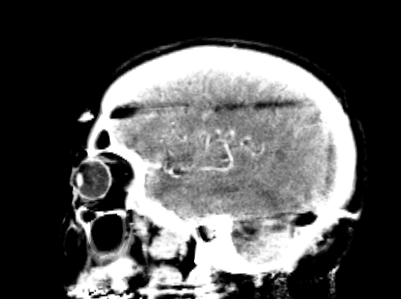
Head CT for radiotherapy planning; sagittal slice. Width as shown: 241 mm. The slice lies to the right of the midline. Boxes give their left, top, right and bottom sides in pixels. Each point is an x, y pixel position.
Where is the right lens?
box left=76, top=173, right=83, bottom=186
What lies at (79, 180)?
The right lens.
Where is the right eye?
box left=68, top=160, right=112, bottom=203